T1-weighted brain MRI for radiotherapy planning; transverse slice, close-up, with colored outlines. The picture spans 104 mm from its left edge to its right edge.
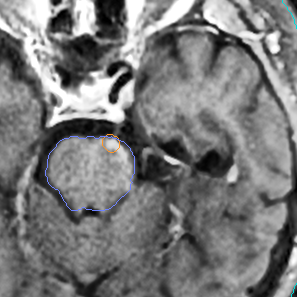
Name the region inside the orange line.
The prescription isodose surface of an earlier Gamma Knife session (15 Gy, 62% line).
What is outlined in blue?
The brainstem.
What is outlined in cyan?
The external contour of the head.